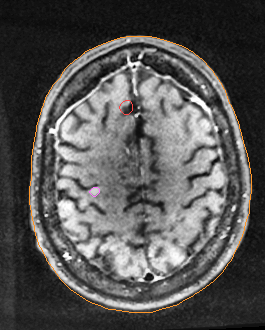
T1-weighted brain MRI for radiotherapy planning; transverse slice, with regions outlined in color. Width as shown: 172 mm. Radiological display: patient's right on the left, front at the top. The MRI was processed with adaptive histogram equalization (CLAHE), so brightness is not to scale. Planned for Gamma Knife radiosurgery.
{"magenta": "the gross tumor volume (GTV) of a metastasis in the right precentral gyrus", "red": "the prescription isodose surface of an earlier Gamma Knife session (20 Gy, 50% line)", "orange": "the external contour of the head"}